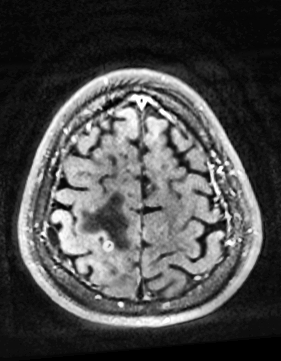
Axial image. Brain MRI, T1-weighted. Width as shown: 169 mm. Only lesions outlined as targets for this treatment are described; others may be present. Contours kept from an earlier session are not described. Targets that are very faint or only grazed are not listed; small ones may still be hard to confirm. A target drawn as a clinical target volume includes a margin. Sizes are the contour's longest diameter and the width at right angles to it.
- A metastasis of 7 mm lies in the right frontoparietal region.